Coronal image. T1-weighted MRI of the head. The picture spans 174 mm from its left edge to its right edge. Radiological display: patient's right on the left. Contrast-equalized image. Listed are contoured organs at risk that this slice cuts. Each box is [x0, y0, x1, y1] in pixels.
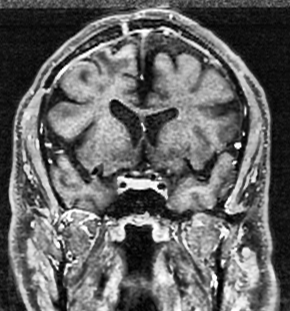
The optic chiasm is at box [127, 171, 156, 175].